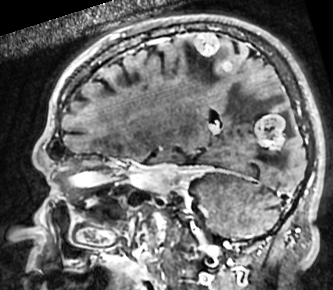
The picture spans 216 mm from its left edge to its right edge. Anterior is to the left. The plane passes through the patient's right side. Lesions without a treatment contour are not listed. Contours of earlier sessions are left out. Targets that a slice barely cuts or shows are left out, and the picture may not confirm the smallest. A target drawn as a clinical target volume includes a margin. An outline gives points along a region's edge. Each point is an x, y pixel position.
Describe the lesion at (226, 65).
In the right frontoparietal region, a metastasis of 6 mm.
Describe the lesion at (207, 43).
A metastasis of 17 mm lies in the right frontal lobe.
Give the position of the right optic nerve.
outline 122,168 126,168 126,170 125,170 124,170 125,172 124,173 123,173 122,174 116,174 116,172 118,172 119,171 120,171 122,169
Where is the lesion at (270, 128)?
A metastasis in the right parieto-occipital region measures 24 x 21 mm.